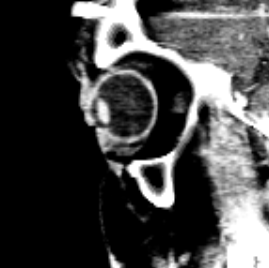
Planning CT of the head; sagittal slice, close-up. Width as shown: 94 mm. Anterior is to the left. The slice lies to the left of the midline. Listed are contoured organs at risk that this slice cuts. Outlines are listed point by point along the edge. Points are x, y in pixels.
Findings: The left eye is at outline 107,65 139,71 155,96 153,121 125,144 103,144 77,118 78,89. The left lens is at outline 96,106 101,113 100,122 96,122 92,117 92,109.